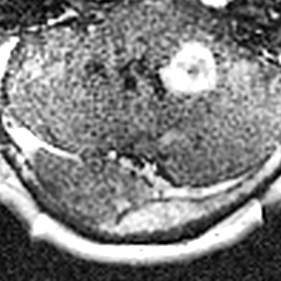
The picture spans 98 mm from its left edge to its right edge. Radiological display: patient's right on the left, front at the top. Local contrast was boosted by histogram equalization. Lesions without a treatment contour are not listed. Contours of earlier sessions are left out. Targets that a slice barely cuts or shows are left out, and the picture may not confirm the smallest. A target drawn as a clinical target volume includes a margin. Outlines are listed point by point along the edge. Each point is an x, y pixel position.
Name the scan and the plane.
Transverse image, close-up. Brain MRI, T1-weighted.
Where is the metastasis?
There is a metastasis, 7 x 5 mm, at outline (166, 130) (173, 131) (173, 142) (170, 145) (160, 145) (159, 137).